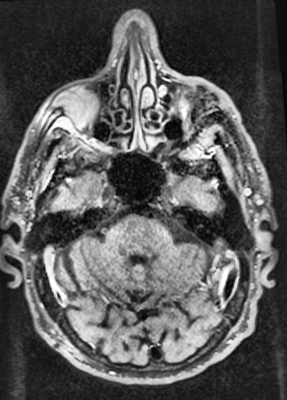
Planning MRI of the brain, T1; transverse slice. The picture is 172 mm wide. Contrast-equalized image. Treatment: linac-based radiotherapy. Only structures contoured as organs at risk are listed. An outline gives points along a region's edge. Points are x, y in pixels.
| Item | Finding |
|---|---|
| Brainstem | outline (126, 214) (157, 217) (170, 231) (170, 245) (153, 255) (116, 250) (109, 245) (109, 228) |